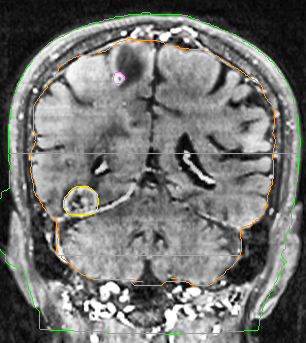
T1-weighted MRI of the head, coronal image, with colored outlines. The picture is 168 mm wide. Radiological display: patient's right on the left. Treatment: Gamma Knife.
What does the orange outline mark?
The brain.
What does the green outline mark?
The external contour of the head.
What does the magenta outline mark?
The gross tumor volume (GTV) of a metastasis in the right frontoparietal region.
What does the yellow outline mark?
The gross tumor volume (GTV) of a metastasis in the right temporal lobe.